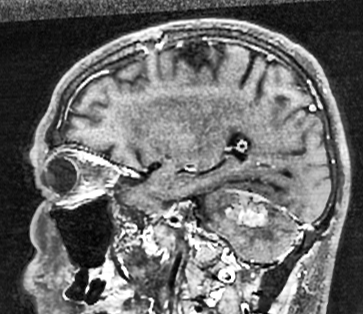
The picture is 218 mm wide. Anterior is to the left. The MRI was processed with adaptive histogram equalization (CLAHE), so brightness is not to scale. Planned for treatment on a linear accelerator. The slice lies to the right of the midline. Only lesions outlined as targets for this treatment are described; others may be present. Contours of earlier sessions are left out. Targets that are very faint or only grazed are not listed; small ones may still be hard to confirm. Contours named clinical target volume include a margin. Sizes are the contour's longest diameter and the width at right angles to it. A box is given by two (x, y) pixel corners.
T1-weighted MRI of the head, sagittal image. There is a clinical target volume in the right posterior fossa, 33 x 23 mm, at box (224, 189)-(270, 228).